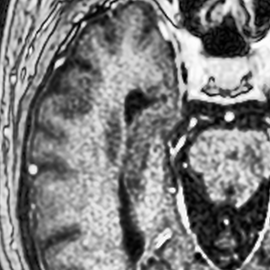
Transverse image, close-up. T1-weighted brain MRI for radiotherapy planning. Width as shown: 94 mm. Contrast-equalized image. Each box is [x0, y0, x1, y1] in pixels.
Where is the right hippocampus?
box [123, 100, 161, 211]